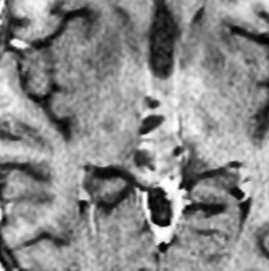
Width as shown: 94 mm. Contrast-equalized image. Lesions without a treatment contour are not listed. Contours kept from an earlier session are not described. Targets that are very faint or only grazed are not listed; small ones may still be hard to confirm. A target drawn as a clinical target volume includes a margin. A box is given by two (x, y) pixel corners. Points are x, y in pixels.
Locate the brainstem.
box (116, 140)-(213, 180)
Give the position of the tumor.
A tumor measures 33 x 20 mm; position: box (125, 90)-(182, 184).
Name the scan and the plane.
Brain MRI, T1-weighted, axial image, close-up.